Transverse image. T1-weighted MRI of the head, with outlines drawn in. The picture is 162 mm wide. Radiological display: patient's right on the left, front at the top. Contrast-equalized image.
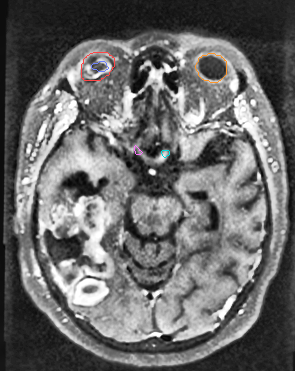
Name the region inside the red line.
The right eye.
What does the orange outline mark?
The left eye.
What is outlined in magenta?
The right optic nerve.
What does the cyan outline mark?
The left optic nerve.
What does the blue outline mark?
The right lens.